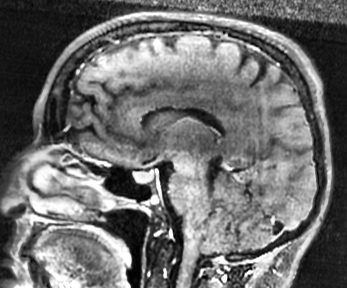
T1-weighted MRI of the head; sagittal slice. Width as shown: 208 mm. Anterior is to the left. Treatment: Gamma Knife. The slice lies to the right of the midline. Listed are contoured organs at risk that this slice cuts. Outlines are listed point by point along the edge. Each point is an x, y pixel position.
{"right optic tract": "outline 158,156 164,156 166,160 161,162 156,162 154,160 155,160", "optic chiasm": "outline 149,162 157,162 157,164 154,166 150,166 148,168 149,170 143,170 141,169 142,166 146,165", "brainstem": "outline 175,154 209,159 206,177 211,214 197,248 186,241 183,218 170,199 169,180 175,171 170,157 180,156 171,156"}